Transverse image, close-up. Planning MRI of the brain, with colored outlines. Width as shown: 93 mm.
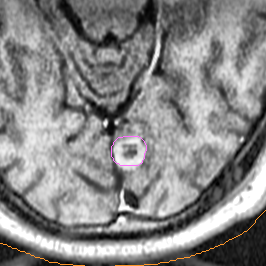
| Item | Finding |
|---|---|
| Magenta | the gross tumor volume (GTV) of a metastasis in the left occipital lobe |
| Orange | the external contour of the head |